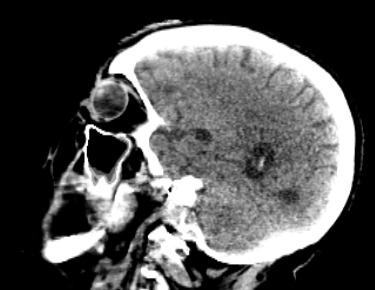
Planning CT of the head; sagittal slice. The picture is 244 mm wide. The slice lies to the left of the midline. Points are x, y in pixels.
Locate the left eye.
(105, 104)
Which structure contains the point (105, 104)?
The left eye.
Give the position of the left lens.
(93, 94)